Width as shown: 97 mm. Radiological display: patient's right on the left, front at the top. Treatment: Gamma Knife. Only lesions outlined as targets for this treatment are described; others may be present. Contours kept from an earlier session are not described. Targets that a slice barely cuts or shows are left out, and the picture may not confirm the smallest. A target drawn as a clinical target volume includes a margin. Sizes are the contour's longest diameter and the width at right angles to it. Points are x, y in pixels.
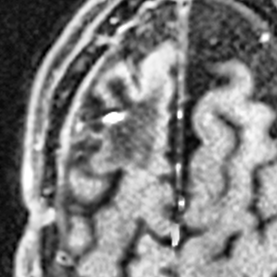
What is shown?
Planning MRI of the brain, T1, transverse image, close-up.
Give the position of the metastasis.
There is a metastasis in the right frontal lobe, 8 x 4 mm, at (108, 120).